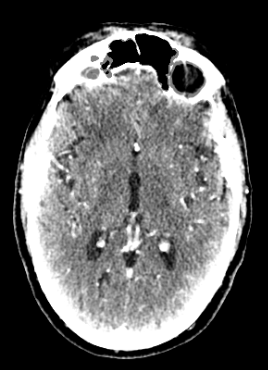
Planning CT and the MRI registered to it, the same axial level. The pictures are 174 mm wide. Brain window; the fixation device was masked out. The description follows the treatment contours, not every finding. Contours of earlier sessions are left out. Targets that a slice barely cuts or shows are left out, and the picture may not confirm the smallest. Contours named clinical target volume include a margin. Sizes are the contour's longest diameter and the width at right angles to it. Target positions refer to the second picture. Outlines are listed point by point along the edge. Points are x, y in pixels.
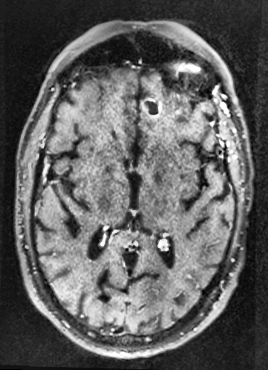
A metastasis in the left frontal lobe measures 14 x 11 mm; position: outline 149,99 156,100 161,108 160,115 156,119 150,118 143,111 143,103. A metastasis in the left frontal lobe measures 4 mm; position: outline 178,109 183,112 180,116 175,115.